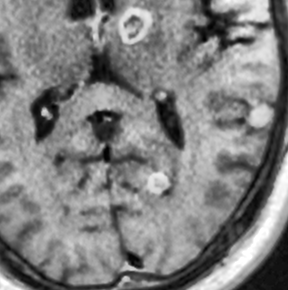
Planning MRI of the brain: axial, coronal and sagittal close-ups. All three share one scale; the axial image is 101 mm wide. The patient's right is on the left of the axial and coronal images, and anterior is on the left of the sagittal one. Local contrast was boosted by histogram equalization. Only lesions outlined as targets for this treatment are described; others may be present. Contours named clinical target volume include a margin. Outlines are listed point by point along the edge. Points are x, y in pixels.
Axial: 8 mm across and 8 mm from front to back.
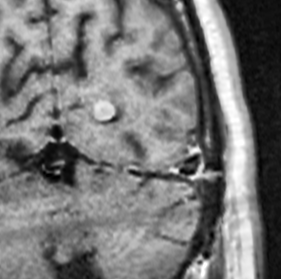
Coronal: 8 mm wide and 8 mm high.
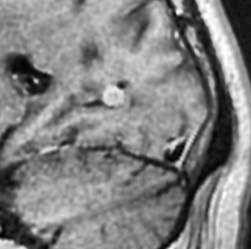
Sagittal: 8 mm from front to back and 8 mm high, outline 112,85 125,95 124,103 117,107 108,107 103,102 103,90.
Findings: Target: a metastasis in the left occipital lobe, 8 x 8 x 8 mm (transverse, anteroposterior, craniocaudal), 0.22 mL.